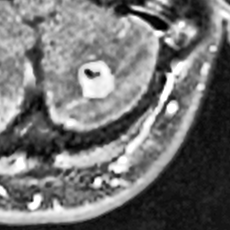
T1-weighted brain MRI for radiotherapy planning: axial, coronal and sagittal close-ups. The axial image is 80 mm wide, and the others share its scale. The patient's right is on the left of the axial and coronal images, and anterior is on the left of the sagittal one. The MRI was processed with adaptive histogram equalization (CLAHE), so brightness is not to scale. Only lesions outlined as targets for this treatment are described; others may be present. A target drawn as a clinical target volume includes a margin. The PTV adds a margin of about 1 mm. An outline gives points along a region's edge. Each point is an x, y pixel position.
Axial: 12 mm across and 16 mm from front to back, outline 97,58 104,59 112,67 115,89 109,95 99,95 92,98 90,103 85,104 86,97 84,86 81,83 81,68.
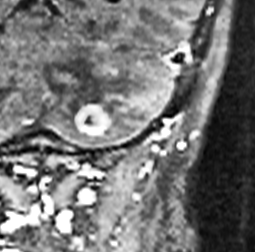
Coronal: 13 mm wide and 12 mm high, outline 88,102 103,105 112,117 112,125 102,137 85,134 75,117.
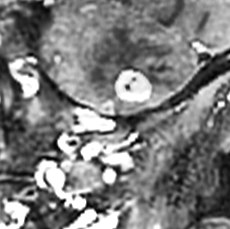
Sagittal: 13 mm from front to back and 12 mm high, outline 128,67 150,77 150,99 130,103 112,91 118,71.
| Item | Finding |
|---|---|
| Target | metastasis in the left cerebellar hemisphere, 13 x 16 x 12 mm, 1.0 mL |